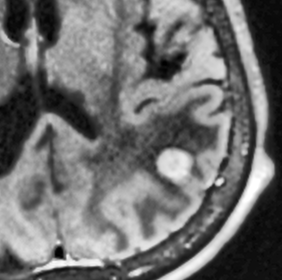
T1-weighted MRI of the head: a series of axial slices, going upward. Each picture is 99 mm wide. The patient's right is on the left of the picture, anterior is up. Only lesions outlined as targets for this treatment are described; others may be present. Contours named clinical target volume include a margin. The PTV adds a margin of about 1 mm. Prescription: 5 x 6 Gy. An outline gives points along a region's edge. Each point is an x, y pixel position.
Axial: 12 mm across and 11 mm from front to back, outline 167,150 182,150 191,156 191,169 185,180 169,178 158,171 158,158.
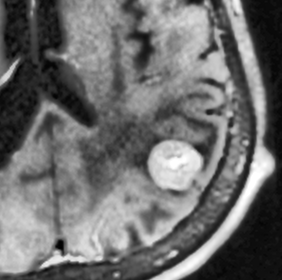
Axial: 19 mm across and 17 mm from front to back, outline 164,141 185,141 202,154 199,177 188,188 163,188 152,176 152,151.
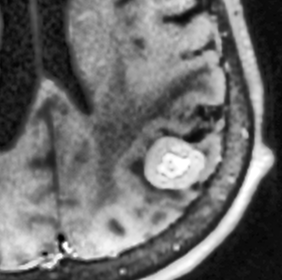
Axial: 21 mm across and 18 mm from front to back, outline 162,138 185,141 206,157 206,170 186,189 159,188 145,174 149,152.
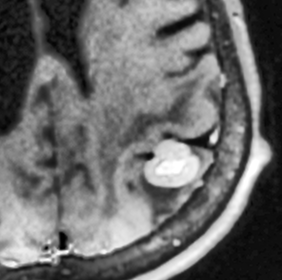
Axial: 19 mm across and 16 mm from front to back, outline 162,140 189,146 201,162 195,180 179,189 149,183 144,166 156,156.
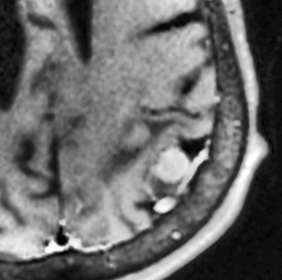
Axial: 12 mm across and 12 mm from front to back, outline 171,147 182,151 191,164 189,171 178,180 166,180 156,174 156,166 161,161 162,154.
- The metastasis in the left parietal lobe measures 21 mm from side to side, 19 mm from front to back and 22 mm in height, with a volume of 3.8 mL.